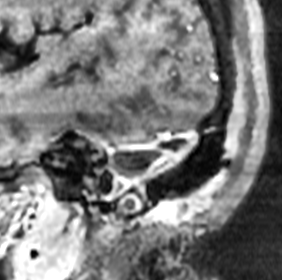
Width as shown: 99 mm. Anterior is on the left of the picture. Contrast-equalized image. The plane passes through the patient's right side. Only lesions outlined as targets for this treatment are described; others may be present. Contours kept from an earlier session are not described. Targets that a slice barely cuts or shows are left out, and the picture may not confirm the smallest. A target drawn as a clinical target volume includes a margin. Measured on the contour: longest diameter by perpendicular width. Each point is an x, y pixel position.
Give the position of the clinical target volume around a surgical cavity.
A clinical target volume around a surgical cavity in the right cerebellar hemisphere measures 28 x 18 mm; position: (130, 165).
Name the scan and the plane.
Planning MRI of the brain; sagittal slice, close-up.